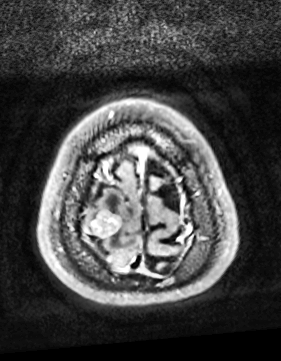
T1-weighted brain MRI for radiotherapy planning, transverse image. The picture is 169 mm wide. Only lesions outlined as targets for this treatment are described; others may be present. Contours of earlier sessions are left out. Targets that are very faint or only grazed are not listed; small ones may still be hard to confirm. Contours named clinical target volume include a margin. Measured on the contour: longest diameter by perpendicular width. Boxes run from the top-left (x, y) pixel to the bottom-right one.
- There is a metastasis in the right frontal lobe, 18 x 17 mm, at box (91, 210) to (121, 238).